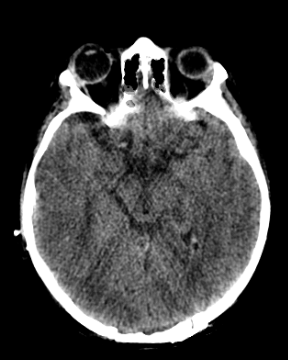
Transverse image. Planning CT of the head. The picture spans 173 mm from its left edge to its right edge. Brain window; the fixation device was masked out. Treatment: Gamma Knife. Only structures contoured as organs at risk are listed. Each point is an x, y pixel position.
Findings: The brainstem is at (129, 187).